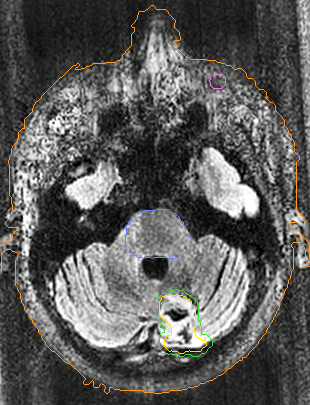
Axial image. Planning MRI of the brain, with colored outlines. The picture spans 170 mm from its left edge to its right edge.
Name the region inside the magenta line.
The left eye.
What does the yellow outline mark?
The target contour of a surgical cavity in the left posterior fossa.
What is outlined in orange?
The external contour of the head.
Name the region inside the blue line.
The brainstem.
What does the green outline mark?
The planning target volume (PTV).